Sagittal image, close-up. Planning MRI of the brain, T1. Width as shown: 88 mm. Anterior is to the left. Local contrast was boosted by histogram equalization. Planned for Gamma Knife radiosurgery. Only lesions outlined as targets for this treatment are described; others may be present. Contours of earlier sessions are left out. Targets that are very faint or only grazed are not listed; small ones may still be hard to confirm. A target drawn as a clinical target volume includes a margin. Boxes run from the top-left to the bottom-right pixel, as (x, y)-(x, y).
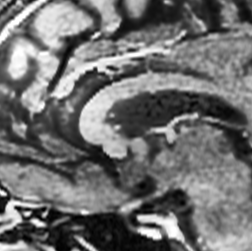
{"target": "metastasis in the corpus callosum, 18 x 13 mm, box (98, 134)-(149, 167)"}